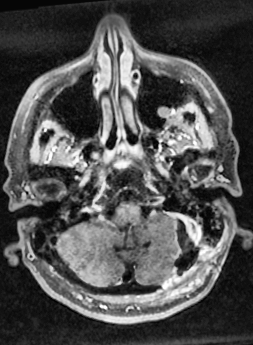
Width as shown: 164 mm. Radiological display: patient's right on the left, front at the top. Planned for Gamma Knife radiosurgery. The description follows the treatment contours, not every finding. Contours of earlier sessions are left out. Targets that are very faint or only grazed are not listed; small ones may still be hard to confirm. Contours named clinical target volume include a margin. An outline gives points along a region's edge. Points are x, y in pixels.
Transverse image. Planning MRI of the brain. There is a resection cavity in the left cerebellar hemisphere, 49 x 22 mm, at outline 176,213 197,221 202,239 202,252 196,268 185,279 185,282 174,288 175,285 166,286 165,281 173,263 174,252 178,248 176,221 172,215.